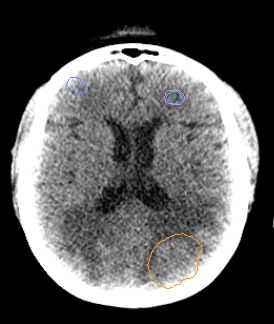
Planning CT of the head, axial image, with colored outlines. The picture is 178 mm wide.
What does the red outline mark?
The planning target volume (PTV).
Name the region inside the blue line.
The planning target volume (PTV).
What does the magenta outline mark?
The combined planning target volume of several targets.
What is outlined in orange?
The planning target volume (PTV).
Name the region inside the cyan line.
The gross tumor volume (GTV) of a metastasis in the left frontal lobe.